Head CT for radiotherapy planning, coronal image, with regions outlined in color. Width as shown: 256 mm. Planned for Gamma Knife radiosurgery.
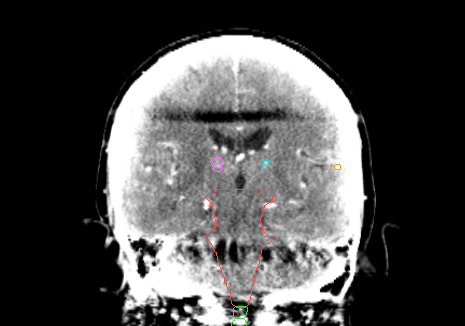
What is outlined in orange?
The gross tumor volume (GTV) of a metastasis in the left temporoparietal region.
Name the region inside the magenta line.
The gross tumor volume (GTV) of a metastasis in the right deep gray matter region.
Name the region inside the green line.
The spinal cord.
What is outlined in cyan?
The gross tumor volume (GTV) of a metastasis in the left deep gray matter region.
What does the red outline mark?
The brainstem.